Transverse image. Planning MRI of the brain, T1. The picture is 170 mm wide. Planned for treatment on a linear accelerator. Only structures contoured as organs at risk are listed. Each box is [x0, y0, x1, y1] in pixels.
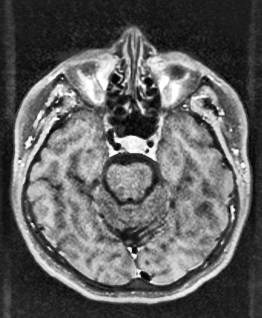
- Brainstem: box [107, 162, 156, 202].
- Right eye: box [74, 52, 103, 81].
- Left eye: box [161, 54, 193, 86].